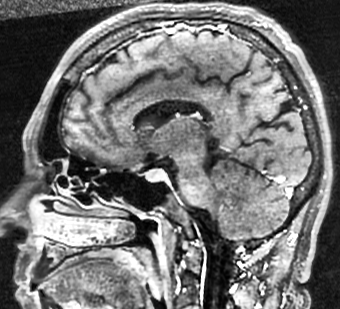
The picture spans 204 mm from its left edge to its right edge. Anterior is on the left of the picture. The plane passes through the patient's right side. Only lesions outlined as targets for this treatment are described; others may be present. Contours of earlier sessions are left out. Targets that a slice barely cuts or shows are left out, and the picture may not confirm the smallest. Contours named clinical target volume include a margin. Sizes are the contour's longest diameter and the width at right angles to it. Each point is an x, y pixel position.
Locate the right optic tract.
(160, 157)
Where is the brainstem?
(197, 190)
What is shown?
Planning MRI of the brain, T1; sagittal slice.
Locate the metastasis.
There is a metastasis in the right occipital lobe, 8 x 6 mm, at (279, 181).